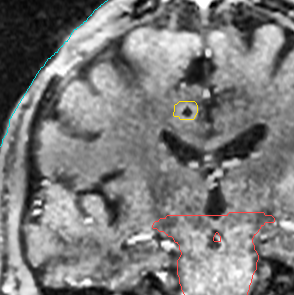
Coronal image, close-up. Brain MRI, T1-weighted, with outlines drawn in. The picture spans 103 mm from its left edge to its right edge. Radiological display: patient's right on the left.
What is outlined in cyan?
The external contour of the head.
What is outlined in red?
The brainstem.
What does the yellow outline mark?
The gross tumor volume (GTV) of a metastasis on the right.